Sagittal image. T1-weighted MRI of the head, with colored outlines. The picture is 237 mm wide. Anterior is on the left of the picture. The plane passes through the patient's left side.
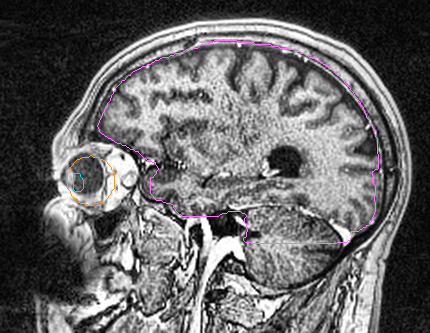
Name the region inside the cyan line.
The left lens.
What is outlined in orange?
The left eye.
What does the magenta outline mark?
The brain.